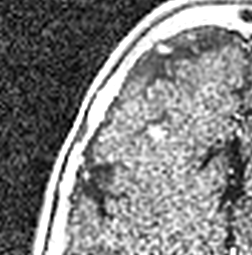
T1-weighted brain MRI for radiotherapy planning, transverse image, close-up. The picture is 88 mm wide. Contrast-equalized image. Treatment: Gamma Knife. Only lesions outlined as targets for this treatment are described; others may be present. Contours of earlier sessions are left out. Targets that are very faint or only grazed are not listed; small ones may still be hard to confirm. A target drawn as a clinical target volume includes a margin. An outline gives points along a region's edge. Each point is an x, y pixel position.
Findings: A metastasis on the right measures 6 mm; position: outline 158,125 165,131 165,135 161,139 151,139 150,129.
Impression: Metastasis on the right.